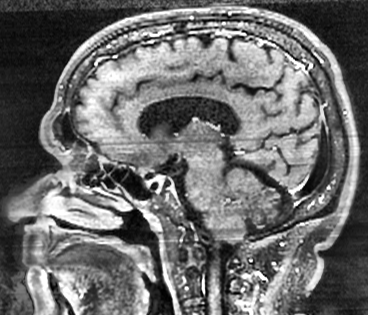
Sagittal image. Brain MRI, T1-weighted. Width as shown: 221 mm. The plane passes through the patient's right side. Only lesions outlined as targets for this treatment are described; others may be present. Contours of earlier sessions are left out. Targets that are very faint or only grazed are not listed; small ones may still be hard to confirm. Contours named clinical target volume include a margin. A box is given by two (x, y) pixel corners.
- There is a metastasis in the right frontal lobe, 4 mm, at box (250, 65)-(255, 70).
- Right optic tract: box (171, 157)-(182, 165).
- The brainstem is at box (182, 153)-(225, 230).
- Right optic nerve: box (138, 168)-(150, 174).